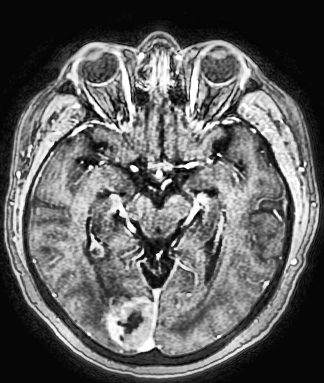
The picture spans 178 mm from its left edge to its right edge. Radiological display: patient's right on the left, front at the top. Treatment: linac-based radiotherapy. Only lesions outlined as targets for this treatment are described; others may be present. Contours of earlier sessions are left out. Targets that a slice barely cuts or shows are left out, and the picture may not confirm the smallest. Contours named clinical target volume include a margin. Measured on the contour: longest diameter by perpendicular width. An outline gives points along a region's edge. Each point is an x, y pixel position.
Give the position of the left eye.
outline (213, 41) (226, 42) (242, 58) (242, 74) (232, 87) (213, 90) (195, 79) (196, 51)
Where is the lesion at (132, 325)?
There is a metastasis in the right parieto-occipital region, 32 x 29 mm.
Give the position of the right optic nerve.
outline (109, 88) (112, 90) (114, 97) (118, 102) (121, 110) (125, 115) (127, 124) (122, 124) (120, 122) (119, 118) (115, 114) (115, 111) (112, 106) (112, 102) (109, 97) (108, 91)
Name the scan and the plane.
Transverse image. T1-weighted brain MRI for radiotherapy planning.